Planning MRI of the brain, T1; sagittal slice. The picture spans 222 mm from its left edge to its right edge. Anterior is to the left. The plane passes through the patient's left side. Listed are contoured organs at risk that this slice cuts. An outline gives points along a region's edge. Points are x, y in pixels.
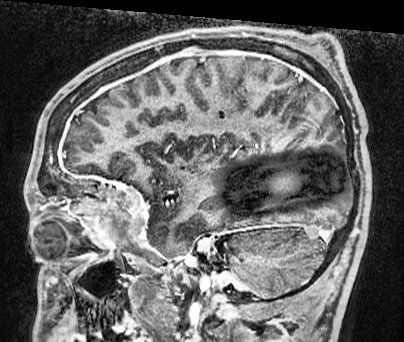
The left eye is at outline 47,216 63,219 72,232 72,254 63,263 43,261 32,245 36,223.